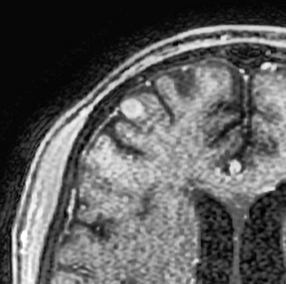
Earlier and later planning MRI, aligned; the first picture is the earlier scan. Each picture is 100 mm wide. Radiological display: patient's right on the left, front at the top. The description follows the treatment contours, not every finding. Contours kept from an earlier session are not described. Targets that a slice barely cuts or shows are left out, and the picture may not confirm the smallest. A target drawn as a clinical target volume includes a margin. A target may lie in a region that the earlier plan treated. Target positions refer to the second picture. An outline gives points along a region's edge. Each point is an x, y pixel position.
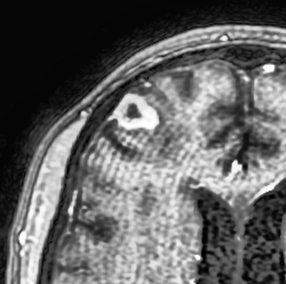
- Target on the later scan only: a metastasis in the right frontal lobe, 16 x 13 mm, position outline 127,93 136,93 144,97 156,111 158,124 155,127 148,129 133,127 131,129 115,123 113,111.